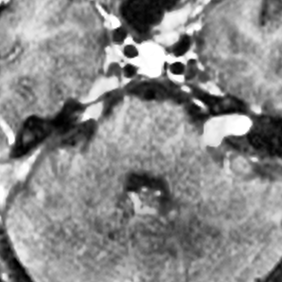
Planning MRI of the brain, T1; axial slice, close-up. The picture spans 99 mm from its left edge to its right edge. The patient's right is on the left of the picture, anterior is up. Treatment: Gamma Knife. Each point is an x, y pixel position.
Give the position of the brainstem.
(157, 134)